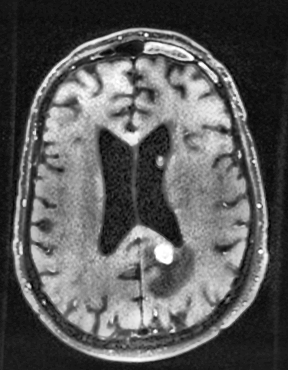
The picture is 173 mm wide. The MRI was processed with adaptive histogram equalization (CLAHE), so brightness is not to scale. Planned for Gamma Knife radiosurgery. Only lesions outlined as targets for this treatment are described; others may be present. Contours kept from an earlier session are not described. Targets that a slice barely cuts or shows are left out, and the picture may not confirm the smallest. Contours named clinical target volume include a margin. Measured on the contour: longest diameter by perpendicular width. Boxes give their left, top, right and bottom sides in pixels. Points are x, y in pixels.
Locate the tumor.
A tumor in or next to the ventricles measures 13 x 11 mm; position: box left=155, top=245, right=173, bottom=264.
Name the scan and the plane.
Brain MRI, T1-weighted; transverse slice.